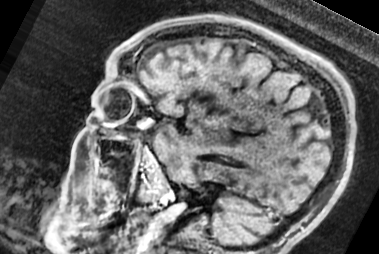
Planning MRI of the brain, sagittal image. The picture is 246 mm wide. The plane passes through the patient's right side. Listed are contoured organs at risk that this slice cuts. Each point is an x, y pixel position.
Position of the right eye: (115, 103). Right lens: (107, 97).